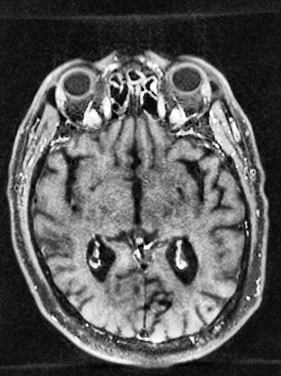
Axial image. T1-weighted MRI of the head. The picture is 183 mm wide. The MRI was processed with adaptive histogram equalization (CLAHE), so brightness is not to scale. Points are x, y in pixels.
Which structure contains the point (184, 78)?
The left eye.
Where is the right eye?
(79, 80)
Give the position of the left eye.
(184, 78)